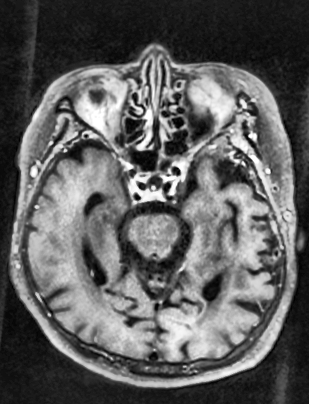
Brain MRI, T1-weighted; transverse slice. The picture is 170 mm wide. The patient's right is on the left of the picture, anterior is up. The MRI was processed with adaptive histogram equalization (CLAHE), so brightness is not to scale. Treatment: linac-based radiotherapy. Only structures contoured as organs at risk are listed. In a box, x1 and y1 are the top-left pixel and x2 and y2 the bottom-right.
Brainstem: box x1=123 y1=215 x2=183 y2=262.